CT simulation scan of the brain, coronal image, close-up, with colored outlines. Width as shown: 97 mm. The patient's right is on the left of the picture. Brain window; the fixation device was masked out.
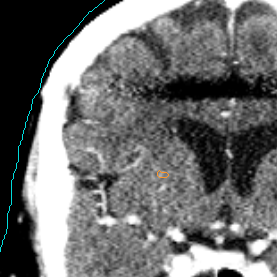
{"orange": "the gross tumor volume (GTV) of a metastasis in the right thalamus", "cyan": "the external contour of the head"}